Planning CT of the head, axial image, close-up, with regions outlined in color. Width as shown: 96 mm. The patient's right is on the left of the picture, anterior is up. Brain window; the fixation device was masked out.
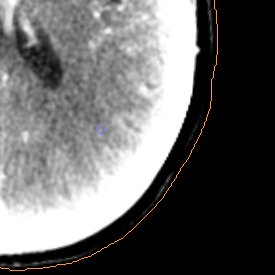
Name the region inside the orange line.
The external contour of the head.
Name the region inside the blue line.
The gross tumor volume (GTV) of a metastasis in the left parietal lobe.